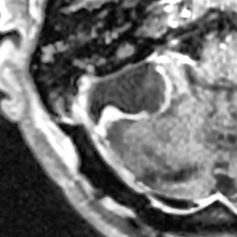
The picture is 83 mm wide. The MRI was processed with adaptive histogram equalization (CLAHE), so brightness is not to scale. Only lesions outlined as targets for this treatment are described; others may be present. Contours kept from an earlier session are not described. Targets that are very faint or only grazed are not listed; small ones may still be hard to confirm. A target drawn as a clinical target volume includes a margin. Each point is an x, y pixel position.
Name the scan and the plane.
Head MRI for radiotherapy planning; transverse slice, close-up.
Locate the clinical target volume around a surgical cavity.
A clinical target volume around a surgical cavity in the right cerebellar hemisphere, 42 x 34 mm: (135, 92).